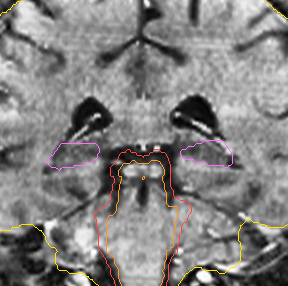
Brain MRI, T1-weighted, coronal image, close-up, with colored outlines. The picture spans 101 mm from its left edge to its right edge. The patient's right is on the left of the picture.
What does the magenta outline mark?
The hippocampus.
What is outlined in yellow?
The brain.
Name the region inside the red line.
The planning risk volume of the brainstem, which adds a margin to it.
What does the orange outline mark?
The brainstem.